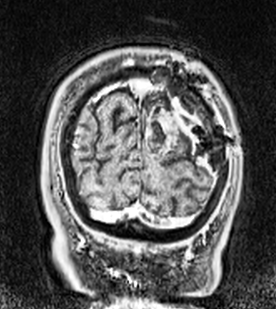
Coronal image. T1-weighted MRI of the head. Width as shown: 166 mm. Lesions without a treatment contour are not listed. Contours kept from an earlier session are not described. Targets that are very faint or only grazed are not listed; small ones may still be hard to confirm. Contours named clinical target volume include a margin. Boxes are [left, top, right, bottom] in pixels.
- A clinical target volume around a surgical cavity in the left parieto-occipital region measures 35 x 33 mm; position: box [142, 100, 187, 155].